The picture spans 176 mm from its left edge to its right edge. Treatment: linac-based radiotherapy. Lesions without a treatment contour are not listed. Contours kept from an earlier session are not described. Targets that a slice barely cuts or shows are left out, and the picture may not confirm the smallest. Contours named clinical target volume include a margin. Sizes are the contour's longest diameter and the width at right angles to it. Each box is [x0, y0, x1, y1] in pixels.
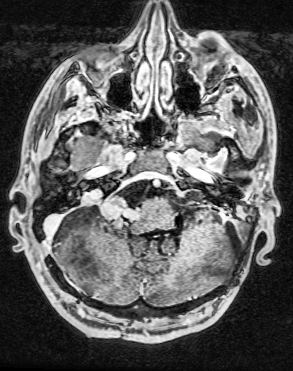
Findings: Axial image. Brain MRI, T1-weighted. A tumor on the right, 36 x 21 mm: box [82, 189, 141, 227]; box [99, 145, 131, 172].
Impression: Tumor on the right.